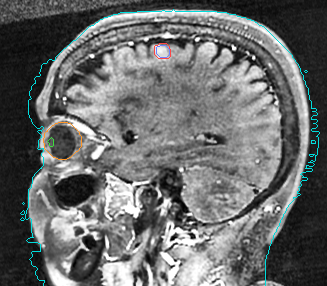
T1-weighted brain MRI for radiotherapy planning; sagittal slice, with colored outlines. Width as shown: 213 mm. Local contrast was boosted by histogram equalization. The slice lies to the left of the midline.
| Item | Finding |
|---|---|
| Blue | the gross tumor volume (GTV) of a metastasis in the left frontal lobe |
| Red | the planning target volume (PTV) |
| Orange | the left eye |
| Cyan | the external contour of the head |
| Green | the left lens |